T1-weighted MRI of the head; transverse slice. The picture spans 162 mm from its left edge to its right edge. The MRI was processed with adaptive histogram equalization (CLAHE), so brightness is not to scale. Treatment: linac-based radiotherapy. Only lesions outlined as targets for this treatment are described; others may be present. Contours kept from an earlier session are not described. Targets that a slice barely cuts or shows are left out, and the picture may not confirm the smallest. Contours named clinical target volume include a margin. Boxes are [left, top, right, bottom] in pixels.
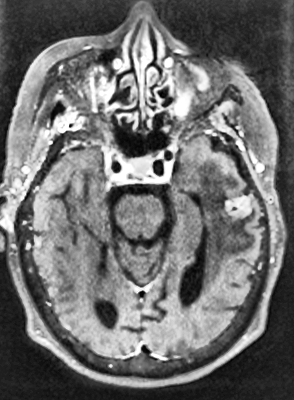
A metastasis in the left temporal lobe, 18 x 15 mm: box [223, 194, 253, 218]. Brainstem: box [113, 194, 168, 240].